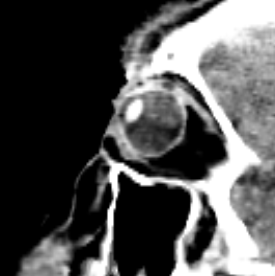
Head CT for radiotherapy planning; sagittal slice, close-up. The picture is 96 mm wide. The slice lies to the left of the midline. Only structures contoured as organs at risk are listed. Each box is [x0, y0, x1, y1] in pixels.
Findings: Position of the left lens: box [126, 99, 145, 123]. Position of the left eye: box [118, 88, 186, 160].